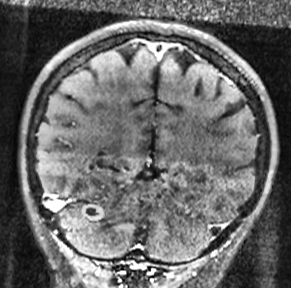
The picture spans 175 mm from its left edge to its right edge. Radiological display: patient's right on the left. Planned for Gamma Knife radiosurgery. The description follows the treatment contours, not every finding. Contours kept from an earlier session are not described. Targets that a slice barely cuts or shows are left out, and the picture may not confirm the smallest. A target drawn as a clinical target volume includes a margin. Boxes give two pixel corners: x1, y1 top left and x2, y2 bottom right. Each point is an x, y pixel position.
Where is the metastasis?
There is a metastasis in the right cerebellar hemisphere, 14 x 9 mm, at box x1=81 y1=205 x2=105 y2=220.
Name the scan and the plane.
Brain MRI, T1-weighted; coronal slice.